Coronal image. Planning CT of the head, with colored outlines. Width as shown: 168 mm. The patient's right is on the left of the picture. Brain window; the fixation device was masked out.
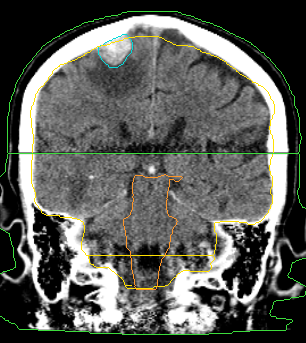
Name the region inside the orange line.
The brainstem.
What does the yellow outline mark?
The brain.
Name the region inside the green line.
The external contour of the head.
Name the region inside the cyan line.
The gross tumor volume (GTV) of a metastasis in the right frontal lobe.